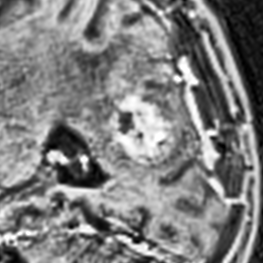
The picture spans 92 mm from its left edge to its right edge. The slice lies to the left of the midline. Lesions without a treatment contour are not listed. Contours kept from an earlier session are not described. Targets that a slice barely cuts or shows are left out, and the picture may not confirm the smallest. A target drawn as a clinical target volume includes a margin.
Findings: Sagittal image, close-up. T1-weighted brain MRI for radiotherapy planning. A clinical target volume around a surgical cavity in the left parieto-occipital region measures 43 x 32 mm.
Impression: Clinical target volume around a surgical cavity in the left parieto-occipital region.